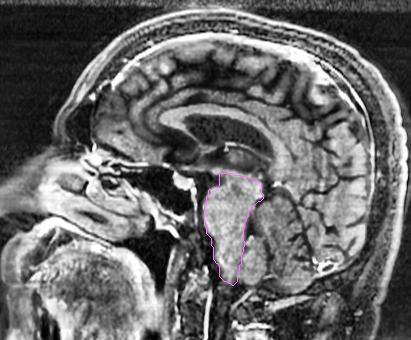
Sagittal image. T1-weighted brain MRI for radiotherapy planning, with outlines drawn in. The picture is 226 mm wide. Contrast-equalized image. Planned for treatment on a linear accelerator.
{"magenta": "the brainstem"}